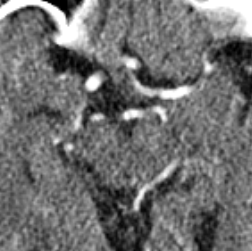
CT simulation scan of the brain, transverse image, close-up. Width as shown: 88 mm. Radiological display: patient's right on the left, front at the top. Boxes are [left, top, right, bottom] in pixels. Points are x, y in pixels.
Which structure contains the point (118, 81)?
The optic chiasm.
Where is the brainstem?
box [67, 119, 185, 191]
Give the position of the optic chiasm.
box [111, 70, 131, 89]; box [134, 87, 155, 100]